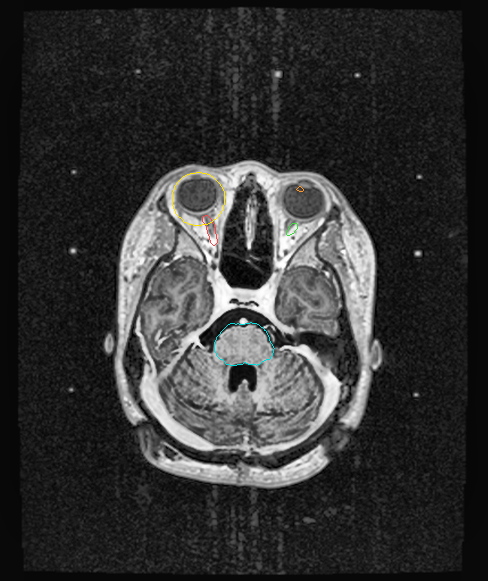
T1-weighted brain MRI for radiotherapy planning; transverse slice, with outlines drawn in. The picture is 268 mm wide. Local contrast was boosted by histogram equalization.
- Green: the left optic nerve.
- Red: the right optic nerve.
- Yellow: the right eye.
- Cyan: the brainstem.
- Orange: the left lens.